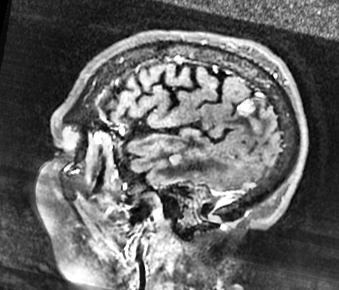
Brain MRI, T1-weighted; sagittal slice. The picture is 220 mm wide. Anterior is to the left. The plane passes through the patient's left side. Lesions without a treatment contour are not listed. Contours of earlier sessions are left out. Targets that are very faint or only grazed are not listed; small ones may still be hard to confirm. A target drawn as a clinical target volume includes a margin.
A metastasis of 9 x 7 mm lies in the left temporal lobe. A metastasis of 13 x 12 mm lies in the left parietal lobe.